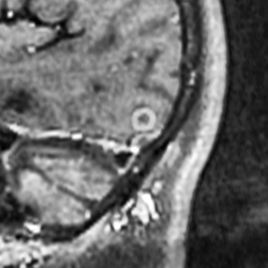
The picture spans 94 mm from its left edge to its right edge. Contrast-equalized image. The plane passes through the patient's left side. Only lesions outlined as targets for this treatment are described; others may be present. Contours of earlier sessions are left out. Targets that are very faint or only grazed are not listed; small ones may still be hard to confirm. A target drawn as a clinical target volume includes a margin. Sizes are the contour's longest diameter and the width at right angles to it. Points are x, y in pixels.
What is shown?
Brain MRI, T1-weighted; sagittal slice, close-up.
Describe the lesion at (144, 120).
There is a metastasis on the left, 9 x 7 mm.